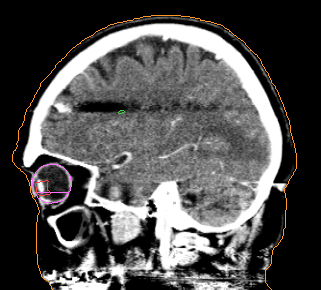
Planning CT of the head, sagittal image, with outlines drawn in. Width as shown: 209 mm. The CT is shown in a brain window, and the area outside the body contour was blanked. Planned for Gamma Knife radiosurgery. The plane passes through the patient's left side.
- Green: the gross tumor volume (GTV) of a metastasis in the left frontal lobe.
- Magenta: the left eye.
- Red: the left lens.
- Orange: the external contour of the head.